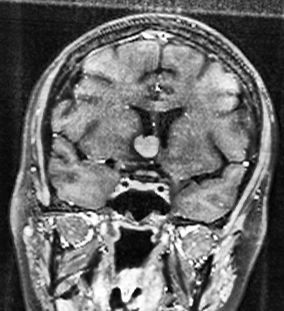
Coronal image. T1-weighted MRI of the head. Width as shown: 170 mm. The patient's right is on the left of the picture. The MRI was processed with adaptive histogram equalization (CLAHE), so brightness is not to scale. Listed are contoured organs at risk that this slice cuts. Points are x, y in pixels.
Findings: The optic chiasm is at (155, 172).